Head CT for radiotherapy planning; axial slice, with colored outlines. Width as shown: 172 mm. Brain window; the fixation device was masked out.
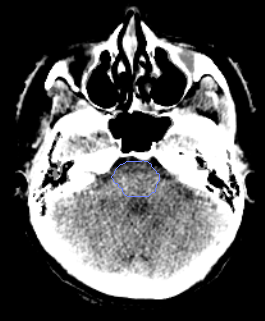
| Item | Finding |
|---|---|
| Blue | the brainstem |